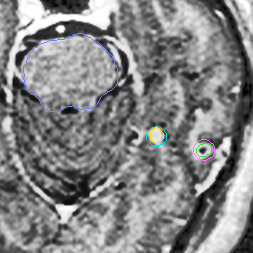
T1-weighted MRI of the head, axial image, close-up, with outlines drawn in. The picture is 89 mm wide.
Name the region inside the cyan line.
A prescription isodose surface of an earlier Gamma Knife session.
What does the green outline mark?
The contour of a metastasis in the left temporal lobe, treated in an earlier session.
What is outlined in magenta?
A prescription isodose surface of an earlier Gamma Knife session.
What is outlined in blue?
The brainstem.
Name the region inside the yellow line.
The contour of a metastasis on the left, treated in an earlier session.